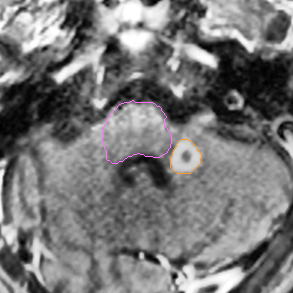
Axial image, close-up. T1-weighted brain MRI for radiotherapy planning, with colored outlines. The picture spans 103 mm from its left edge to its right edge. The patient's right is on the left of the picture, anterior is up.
- Orange: the gross tumor volume (GTV) of a metastasis in the left cerebellar hemisphere.
- Magenta: the brainstem.